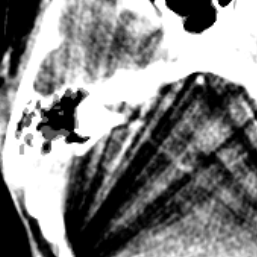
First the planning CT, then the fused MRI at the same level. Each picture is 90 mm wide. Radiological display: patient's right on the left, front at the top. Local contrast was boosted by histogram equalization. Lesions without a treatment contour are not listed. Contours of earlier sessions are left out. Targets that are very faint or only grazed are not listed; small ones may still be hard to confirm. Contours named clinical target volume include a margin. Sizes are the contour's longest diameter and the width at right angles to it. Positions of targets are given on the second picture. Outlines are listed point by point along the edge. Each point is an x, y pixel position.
The brainstem is at outline 180,84 234,84 254,100 256,122 227,159 170,154 158,105.
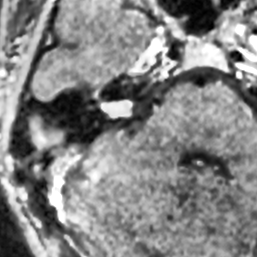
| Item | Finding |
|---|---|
| Target | tumor in the region of the right internal auditory canal and cerebellopontine angle, 11 x 9 mm, outline 126,101 133,106 130,120 113,123 101,113 101,107 104,104 |